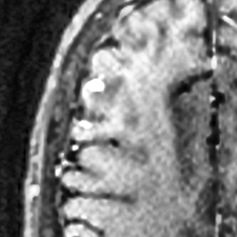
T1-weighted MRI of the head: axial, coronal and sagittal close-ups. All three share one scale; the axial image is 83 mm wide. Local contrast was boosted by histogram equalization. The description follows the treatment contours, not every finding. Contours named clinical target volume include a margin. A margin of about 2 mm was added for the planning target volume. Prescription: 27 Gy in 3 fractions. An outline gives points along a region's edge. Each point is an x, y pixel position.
Axial: 5 mm across and 3 mm from front to back.
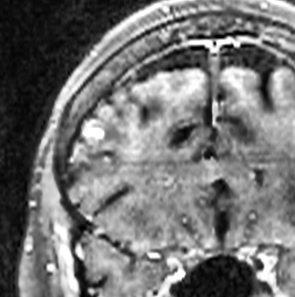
Coronal: 5 mm wide and 5 mm high, outline (92, 125) (102, 129) (102, 139) (98, 139) (90, 134) (89, 129).
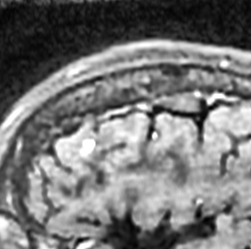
Sagittal: 3 mm from front to back and 4 mm high, outline (90, 139) (97, 139) (97, 147) (93, 150) (89, 149).
Findings: The metastasis in the right frontal lobe measures 5 mm from side to side, 3 mm from front to back and 5 mm in height, with a volume of 0.03 mL.